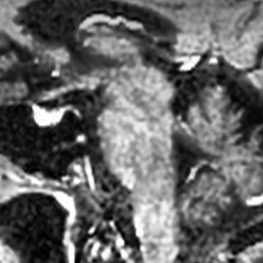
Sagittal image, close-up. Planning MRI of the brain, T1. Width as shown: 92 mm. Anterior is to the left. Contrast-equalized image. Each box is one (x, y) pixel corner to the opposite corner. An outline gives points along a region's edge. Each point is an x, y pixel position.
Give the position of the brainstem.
box (97, 70) to (179, 242)
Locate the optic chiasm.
outline 48,88 54,88 54,91 51,91 42,99 36,99 38,93 43,93
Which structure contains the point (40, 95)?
The optic chiasm.